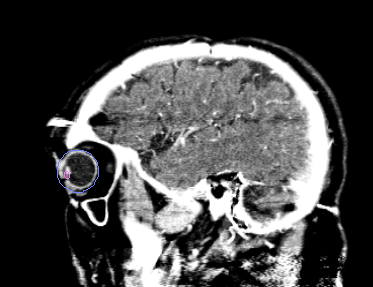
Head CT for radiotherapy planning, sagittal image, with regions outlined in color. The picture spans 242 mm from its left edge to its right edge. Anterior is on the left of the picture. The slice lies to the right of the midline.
{"magenta": "the right lens", "blue": "the right eye"}